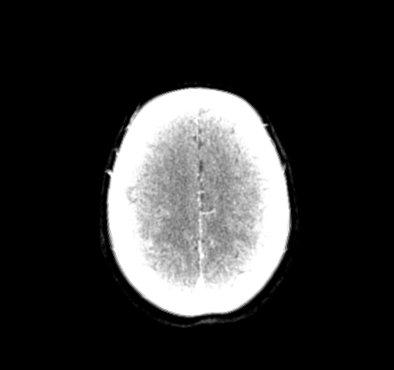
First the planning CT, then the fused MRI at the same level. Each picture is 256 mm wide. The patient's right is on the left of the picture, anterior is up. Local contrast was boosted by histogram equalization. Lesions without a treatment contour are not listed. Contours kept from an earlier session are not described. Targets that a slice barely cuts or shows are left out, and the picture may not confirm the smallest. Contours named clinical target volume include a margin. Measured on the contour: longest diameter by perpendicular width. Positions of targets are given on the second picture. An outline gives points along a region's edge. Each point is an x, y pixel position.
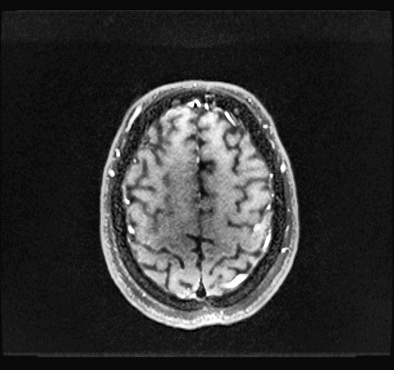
{"target": "metastasis in the left frontal lobe, 6 mm, outline 255,225 261,225 261,229 255,232 254,231"}